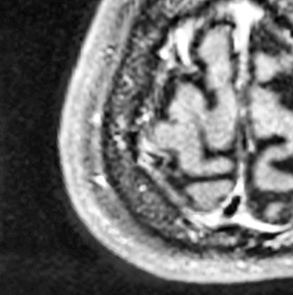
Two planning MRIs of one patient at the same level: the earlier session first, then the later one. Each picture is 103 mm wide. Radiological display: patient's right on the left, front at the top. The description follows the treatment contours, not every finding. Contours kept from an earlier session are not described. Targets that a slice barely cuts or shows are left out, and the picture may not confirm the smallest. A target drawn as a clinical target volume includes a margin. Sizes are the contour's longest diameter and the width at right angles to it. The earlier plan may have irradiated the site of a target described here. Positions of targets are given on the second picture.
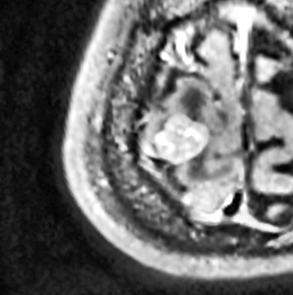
On the later scan a metastasis in the right frontal lobe was outlined as a target, 18 x 16 mm; it was not a target in the earlier plan.